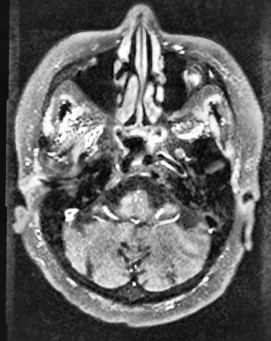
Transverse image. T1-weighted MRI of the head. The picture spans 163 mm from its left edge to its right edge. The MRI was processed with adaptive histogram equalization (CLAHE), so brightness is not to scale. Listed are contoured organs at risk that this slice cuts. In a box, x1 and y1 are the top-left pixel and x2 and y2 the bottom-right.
The brainstem is at box x1=117 y1=191 x2=152 y2=224. Left cochlea: box x1=182 y1=179 x2=194 y2=190.